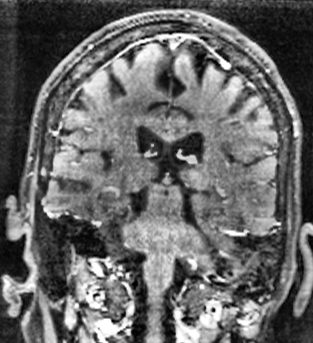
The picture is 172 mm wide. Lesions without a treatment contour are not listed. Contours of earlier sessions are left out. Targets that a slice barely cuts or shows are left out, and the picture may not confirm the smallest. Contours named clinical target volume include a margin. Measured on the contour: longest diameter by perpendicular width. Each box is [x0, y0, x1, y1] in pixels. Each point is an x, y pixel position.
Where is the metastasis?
There is a metastasis in the left thalamus, 4 mm, at box [191, 173, 198, 177].
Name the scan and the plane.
Planning MRI of the brain, T1, coronal image.